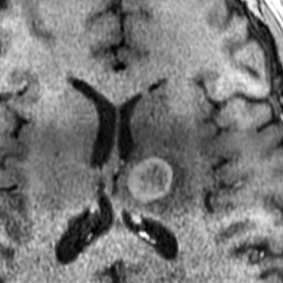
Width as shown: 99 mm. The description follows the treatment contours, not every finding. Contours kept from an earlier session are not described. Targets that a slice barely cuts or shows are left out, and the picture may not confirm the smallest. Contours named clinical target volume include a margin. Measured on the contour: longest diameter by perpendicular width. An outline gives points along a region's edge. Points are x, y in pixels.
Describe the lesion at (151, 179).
There is a metastasis in the left thalamus, 16 x 14 mm.
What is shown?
Head MRI for radiotherapy planning; transverse slice, close-up.